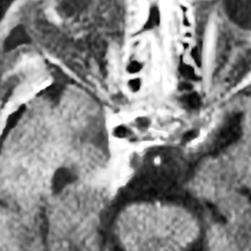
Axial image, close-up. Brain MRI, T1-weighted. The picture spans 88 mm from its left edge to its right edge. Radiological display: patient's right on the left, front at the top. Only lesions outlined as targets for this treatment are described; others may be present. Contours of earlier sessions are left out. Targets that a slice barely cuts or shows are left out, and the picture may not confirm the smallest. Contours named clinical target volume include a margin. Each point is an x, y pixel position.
- A tumor at the right skull base, 20 x 13 mm: (115, 172).
- The right optic nerve appears in 2 pieces: (100, 43); (133, 119).
- Left optic nerve: (200, 108).